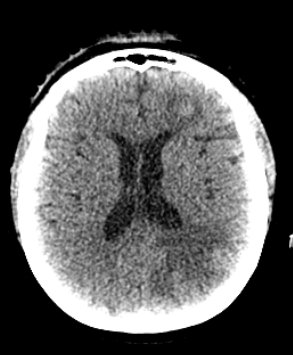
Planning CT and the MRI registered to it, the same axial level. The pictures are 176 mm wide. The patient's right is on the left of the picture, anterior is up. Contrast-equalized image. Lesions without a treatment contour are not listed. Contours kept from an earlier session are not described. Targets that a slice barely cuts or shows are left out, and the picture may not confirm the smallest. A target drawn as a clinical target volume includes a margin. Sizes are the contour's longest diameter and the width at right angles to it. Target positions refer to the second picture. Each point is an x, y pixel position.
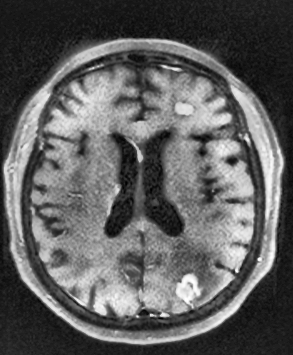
Findings: A metastasis in the left frontal lobe, 12 x 8 mm: (180, 108).